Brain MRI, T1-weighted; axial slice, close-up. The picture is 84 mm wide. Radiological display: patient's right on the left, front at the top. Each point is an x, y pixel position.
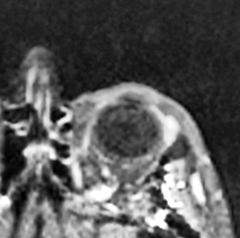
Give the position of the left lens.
(127, 107)
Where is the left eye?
(126, 120)
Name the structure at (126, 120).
The left eye.